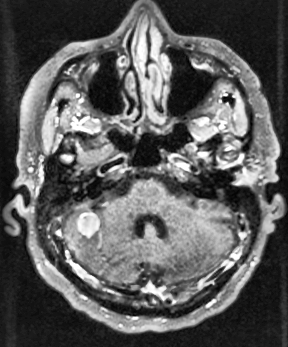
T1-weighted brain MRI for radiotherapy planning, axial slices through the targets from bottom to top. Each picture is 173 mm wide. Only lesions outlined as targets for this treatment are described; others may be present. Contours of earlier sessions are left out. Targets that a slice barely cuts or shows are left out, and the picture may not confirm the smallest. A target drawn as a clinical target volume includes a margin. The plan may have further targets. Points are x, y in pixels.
A metastasis in the right cerebellar hemisphere measures 16 x 14 mm; position: (86, 221).
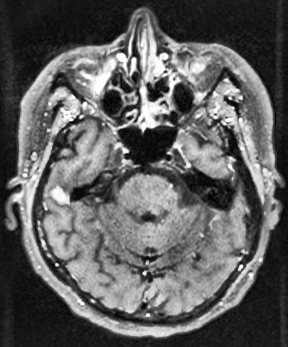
A metastasis in the right temporo-occipital region, 16 x 11 mm: (58, 193).
{"targets": "2, 1.9 mL in all", "largest": "metastasis in the right cerebellar hemisphere, 1.5 mL"}